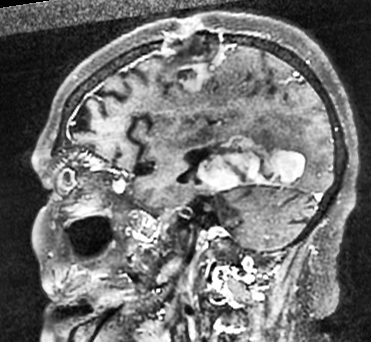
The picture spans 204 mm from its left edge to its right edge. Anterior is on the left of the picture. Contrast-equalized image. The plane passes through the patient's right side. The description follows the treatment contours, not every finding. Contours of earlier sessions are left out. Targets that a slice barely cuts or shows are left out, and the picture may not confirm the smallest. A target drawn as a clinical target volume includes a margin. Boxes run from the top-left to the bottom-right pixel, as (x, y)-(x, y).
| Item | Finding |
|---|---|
| Study | Planning MRI of the brain, T1; sagittal slice |
| Target 1 | resection cavity in the right frontal region, 47 x 30 mm, box (148, 39)-(233, 92) |
| Target 2 | surgical cavity in the right temporal region, 64 x 33 mm, box (191, 134)-(306, 192) |
| Right eye | box (52, 167)-(81, 198) |
| Right lens | box (58, 176)-(72, 183) |